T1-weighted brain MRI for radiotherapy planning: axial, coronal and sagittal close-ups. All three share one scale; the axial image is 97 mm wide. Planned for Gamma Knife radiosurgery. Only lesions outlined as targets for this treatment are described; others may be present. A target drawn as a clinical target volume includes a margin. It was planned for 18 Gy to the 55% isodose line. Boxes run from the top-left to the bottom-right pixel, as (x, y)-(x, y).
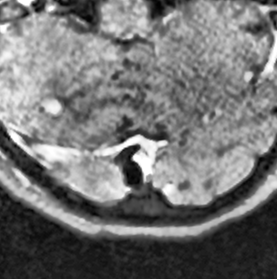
Axial: 4 mm across and 4 mm from front to back, box (164, 185)-(175, 196).
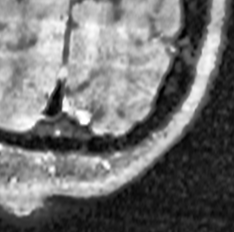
Coronal: 5 mm wide and 5 mm high.
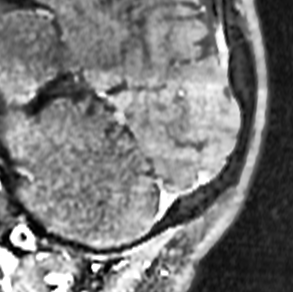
Sagittal: 5 mm from front to back and 5 mm high, box (199, 171)-(212, 184).
Findings: The metastasis on the left measures 5 mm from side to side, 5 mm from front to back and 5 mm in height, with a volume of 0.04 mL.